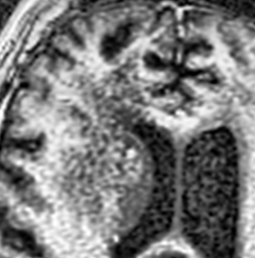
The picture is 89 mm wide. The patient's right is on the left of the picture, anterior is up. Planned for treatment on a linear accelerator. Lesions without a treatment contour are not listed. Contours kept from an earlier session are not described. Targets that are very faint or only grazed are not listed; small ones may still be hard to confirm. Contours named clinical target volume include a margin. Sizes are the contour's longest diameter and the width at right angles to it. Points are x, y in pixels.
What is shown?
Planning MRI of the brain, T1; axial slice, close-up.
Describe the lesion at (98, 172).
A clinical target volume on the right measures 70 x 36 mm.